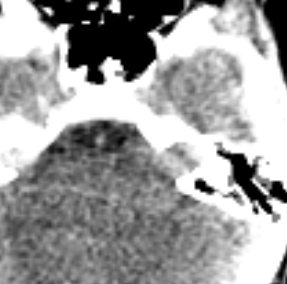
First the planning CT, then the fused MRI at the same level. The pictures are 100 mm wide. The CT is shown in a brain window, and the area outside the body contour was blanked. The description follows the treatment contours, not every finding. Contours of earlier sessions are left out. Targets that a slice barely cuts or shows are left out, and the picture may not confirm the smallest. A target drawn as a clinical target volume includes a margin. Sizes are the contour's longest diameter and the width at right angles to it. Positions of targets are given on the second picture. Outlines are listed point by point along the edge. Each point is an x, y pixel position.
Position of the brainstem: outline (83, 142) (95, 145) (101, 157) (101, 181) (115, 209) (110, 223) (38, 211) (38, 192) (49, 173) (69, 148).
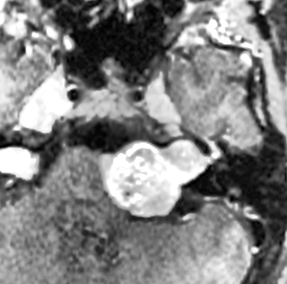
A tumor on the left, 39 x 27 mm: outline (143, 137) (161, 145) (192, 137) (212, 153) (211, 162) (181, 186) (181, 197) (168, 212) (140, 214) (129, 206) (118, 206) (104, 181) (101, 152) (117, 151).